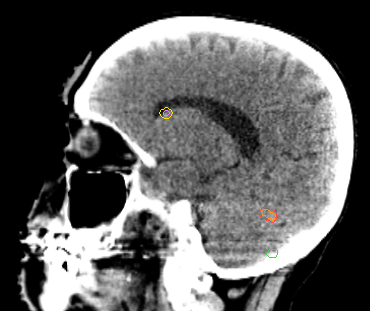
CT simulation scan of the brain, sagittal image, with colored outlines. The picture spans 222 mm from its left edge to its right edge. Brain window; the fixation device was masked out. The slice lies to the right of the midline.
- Magenta: the gross tumor volume (GTV) of a metastasis in the right frontal lobe.
- Red: the planning target volume (PTV).
- Yellow: the planning target volume (PTV).
- Green: the planning target volume (PTV).
- Orange: the gross tumor volume (GTV) of a metastasis in the right cerebellar hemisphere.